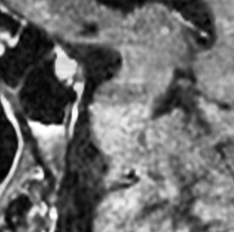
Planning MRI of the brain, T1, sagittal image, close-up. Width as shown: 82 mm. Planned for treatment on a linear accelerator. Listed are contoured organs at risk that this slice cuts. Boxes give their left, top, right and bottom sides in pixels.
Position of the optic chiasm: box left=65, top=37, right=95, bottom=45. Brainstem: box left=89, top=45, right=174, bottom=191.